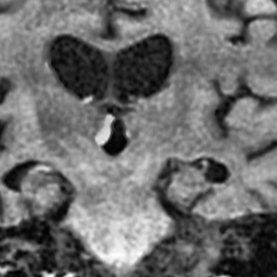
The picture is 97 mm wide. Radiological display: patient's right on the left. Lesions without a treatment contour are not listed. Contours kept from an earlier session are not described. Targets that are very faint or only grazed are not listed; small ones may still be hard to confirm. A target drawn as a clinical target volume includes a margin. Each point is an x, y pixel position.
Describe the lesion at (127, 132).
A tumor on the left measures 4 mm.
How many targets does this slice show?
Two.
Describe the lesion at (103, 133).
There is a tumor in or next to the ventricles, 10 x 6 mm.
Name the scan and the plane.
Head MRI for radiotherapy planning; coronal slice, close-up.